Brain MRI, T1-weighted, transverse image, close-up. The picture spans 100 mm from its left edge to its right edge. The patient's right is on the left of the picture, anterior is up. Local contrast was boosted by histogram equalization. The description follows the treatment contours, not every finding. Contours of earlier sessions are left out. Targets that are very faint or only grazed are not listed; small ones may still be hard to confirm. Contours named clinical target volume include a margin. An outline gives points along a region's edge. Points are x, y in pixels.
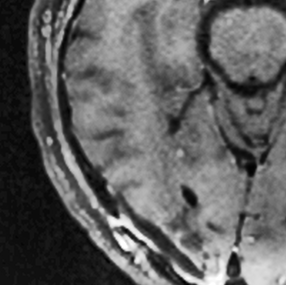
{"target": "metastasis in the right temporo-occipital region, 4 mm, outline 181,148 184,151 184,155 183,157 177,158 175,153"}